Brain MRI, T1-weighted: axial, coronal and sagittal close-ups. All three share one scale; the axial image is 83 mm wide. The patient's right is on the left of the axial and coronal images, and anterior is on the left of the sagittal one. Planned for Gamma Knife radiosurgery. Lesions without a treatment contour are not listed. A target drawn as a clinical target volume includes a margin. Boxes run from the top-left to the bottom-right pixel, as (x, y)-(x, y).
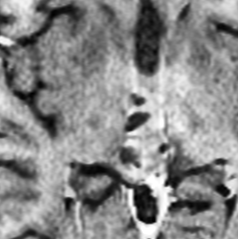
Axial: 20 mm across and 33 mm from front to back.
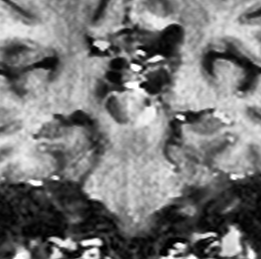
Coronal: 21 mm wide and 22 mm high.
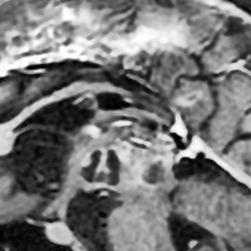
Sagittal: 36 mm from front to back and 23 mm high, box (78, 121)-(180, 188).
{"target": "tumor, 21 x 37 x 26 mm, 6.4 mL", "nearby organ at risk": "brainstem, touching"}